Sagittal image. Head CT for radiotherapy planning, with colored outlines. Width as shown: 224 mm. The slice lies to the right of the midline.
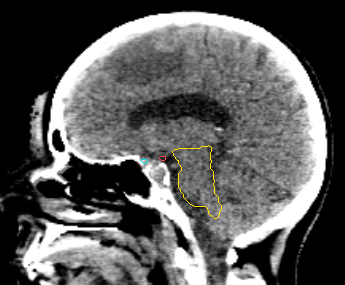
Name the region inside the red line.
The optic chiasm.
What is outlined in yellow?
The brainstem.
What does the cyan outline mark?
The right optic nerve.